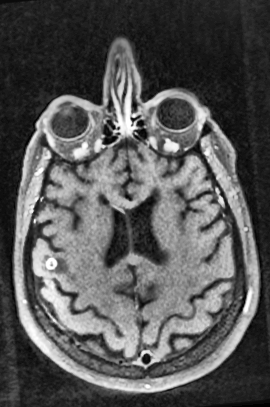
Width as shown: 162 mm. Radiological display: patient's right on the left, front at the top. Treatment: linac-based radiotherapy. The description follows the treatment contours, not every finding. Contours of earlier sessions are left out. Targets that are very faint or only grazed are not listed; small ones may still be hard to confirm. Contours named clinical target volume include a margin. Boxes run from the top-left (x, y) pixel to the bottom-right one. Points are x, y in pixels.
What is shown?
Transverse image. T1-weighted MRI of the head.
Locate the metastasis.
A metastasis in the right parietal lobe, 8 x 7 mm: box (45, 257) to (56, 270).
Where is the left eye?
box (150, 89) to (200, 140)
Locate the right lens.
box (63, 104) to (78, 112)